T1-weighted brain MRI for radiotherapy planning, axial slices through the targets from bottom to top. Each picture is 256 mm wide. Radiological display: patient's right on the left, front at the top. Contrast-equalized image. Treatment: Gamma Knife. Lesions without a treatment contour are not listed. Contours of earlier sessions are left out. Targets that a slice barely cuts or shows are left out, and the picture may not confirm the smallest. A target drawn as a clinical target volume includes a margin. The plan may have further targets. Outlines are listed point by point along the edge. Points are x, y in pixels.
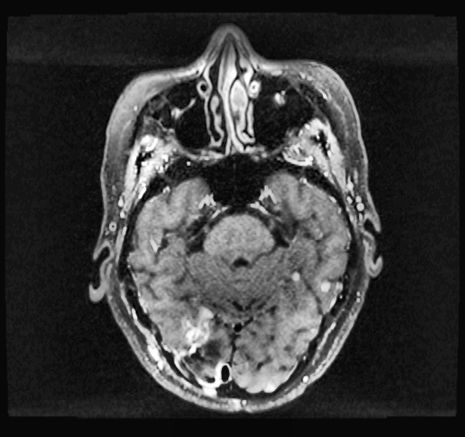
There is a resection cavity on the right, 42 x 25 mm. In the left occipital region, a metastasis of 6 x 5 mm. On the left, a metastasis of 5 mm. In the left temporal lobe, a metastasis of 6 mm.
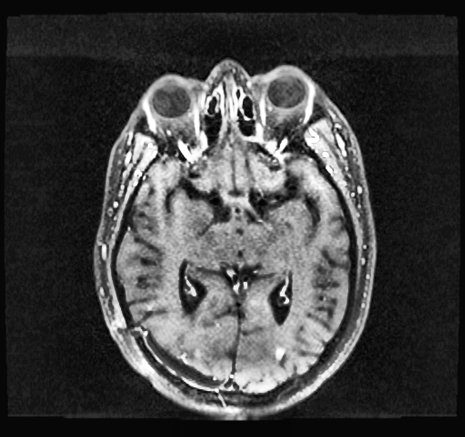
A metastasis in the left parieto-occipital region, 8 x 6 mm: outline (277, 347) (285, 348) (286, 351) (280, 360) (277, 360) (275, 357).
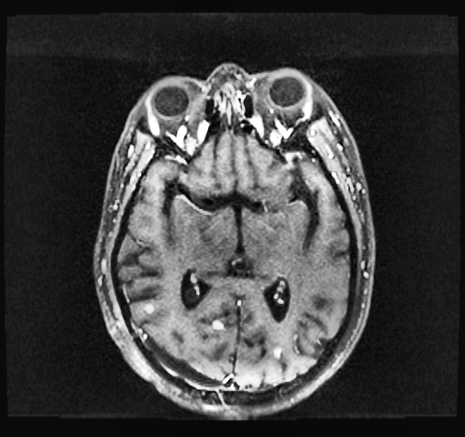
There is a metastasis in the right temporal lobe, 6 mm, at outline (146, 305) (152, 305) (154, 307) (154, 311) (152, 313) (147, 313) (145, 311). A metastasis in the right parieto-occipital region measures 6 x 5 mm; position: outline (214, 321) (219, 321) (223, 324) (224, 328) (223, 329) (214, 329) (213, 328). A metastasis in the left parieto-occipital region measures 6 x 5 mm; position: outline (277, 347) (282, 348) (280, 358) (274, 357) (274, 349).
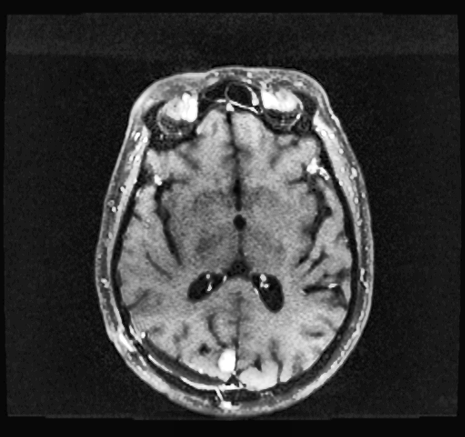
A metastasis of 13 x 10 mm lies in the right parieto-occipital region.
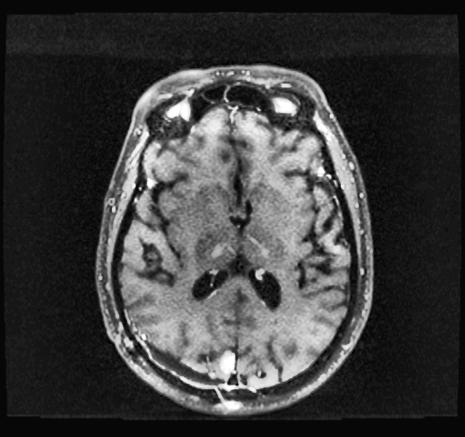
There is a metastasis in the right deep gray matter region, 8 x 5 mm, at outline (217, 245) (223, 247) (222, 252) (219, 256) (212, 256). A metastasis in the right parieto-occipital region, 14 x 9 mm: outline (226, 352) (236, 354) (234, 371) (227, 376) (220, 369) (222, 357). There is a metastasis in the left deep gray matter region, 4 mm, at outline (263, 249) (266, 249) (267, 251) (266, 255) (263, 255). A metastasis in the left temporoparietal region measures 4 mm; position: outline (336, 246) (340, 246) (339, 254) (333, 251).
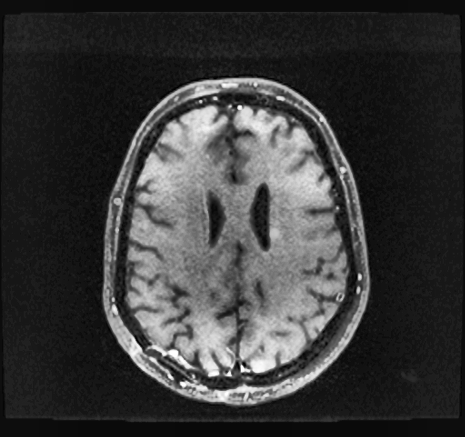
There is a metastasis on the left, 5 mm, at outline (272, 228) (278, 230) (278, 238) (269, 236).
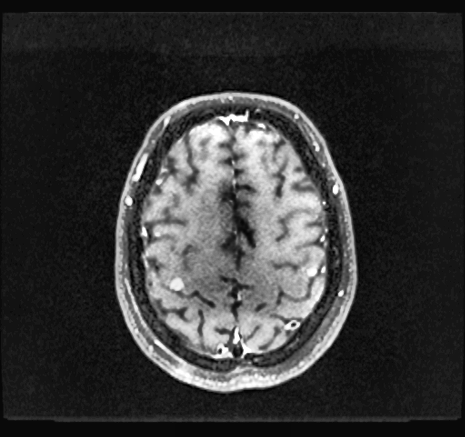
In the right frontal lobe, a metastasis of 7 mm. A metastasis in the left frontoparietal region measures 6 mm.
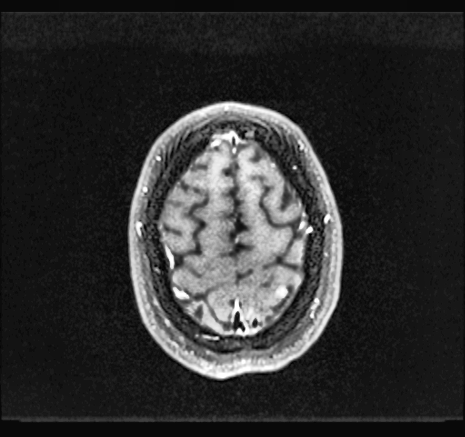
There is a metastasis in the left frontoparietal region, 6 x 3 mm, at outline (249, 309) (253, 309) (253, 315) (252, 315) (249, 319) (247, 319) (246, 318) (246, 315) (248, 313). A metastasis in the left frontal lobe, 7 x 6 mm: outline (280, 286) (284, 286) (287, 290) (286, 296) (283, 298) (275, 296) (276, 289).
- The largest target shown is the surgical cavity on the right, 7.8 mL.